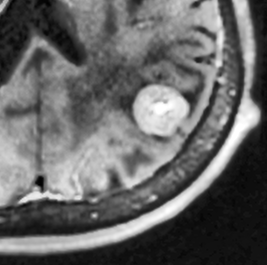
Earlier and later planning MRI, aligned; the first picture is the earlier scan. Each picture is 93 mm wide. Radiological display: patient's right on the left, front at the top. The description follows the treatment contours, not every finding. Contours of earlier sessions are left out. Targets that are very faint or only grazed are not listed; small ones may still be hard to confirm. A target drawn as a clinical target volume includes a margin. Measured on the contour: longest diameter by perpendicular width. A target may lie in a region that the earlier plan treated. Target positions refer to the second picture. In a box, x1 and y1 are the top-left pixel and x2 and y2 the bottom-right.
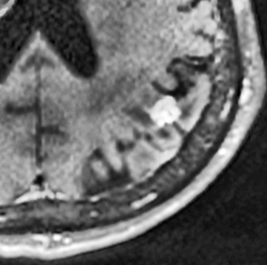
On the later scan the metastasis in the left parietal lobe was outlined again, 15 x 11 mm, position box x1=139 y1=97 x2=180 y2=131. Its outlined volume was 3.8 mL in the earlier plan and is 0.73 mL now.